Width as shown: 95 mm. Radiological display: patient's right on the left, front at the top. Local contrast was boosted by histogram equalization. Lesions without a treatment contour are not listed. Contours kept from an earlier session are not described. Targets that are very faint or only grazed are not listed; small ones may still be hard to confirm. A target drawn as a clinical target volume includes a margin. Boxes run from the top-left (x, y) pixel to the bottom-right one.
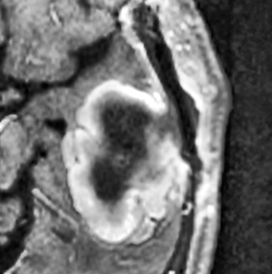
T1-weighted MRI of the head, transverse image, close-up. A clinical target volume in the left temporal lobe, 59 x 47 mm: box (63, 84) to (189, 244).